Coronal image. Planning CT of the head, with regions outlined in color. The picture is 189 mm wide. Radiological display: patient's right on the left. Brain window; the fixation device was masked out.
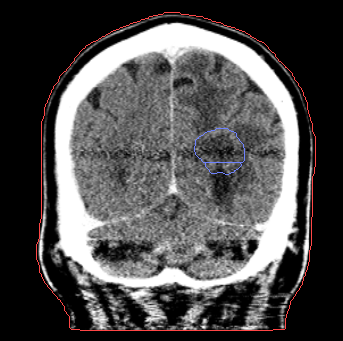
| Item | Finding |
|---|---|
| Blue | the gross tumor volume (GTV) of a metastasis in the left periventricular region |
| Red | the external contour of the head |